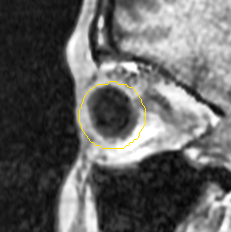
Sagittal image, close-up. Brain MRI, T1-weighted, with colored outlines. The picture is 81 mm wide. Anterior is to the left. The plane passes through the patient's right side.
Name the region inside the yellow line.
The right eye.